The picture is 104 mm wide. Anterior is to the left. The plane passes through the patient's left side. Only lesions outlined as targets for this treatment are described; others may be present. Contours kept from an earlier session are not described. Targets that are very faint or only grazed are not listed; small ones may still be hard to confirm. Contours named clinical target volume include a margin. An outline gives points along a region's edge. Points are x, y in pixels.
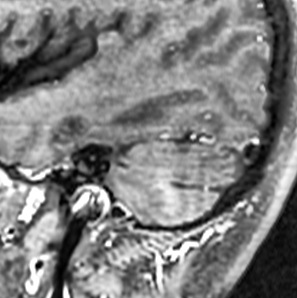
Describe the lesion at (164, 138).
A metastasis of 3 mm lies on the left.
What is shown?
Planning MRI of the brain; sagittal slice, close-up.